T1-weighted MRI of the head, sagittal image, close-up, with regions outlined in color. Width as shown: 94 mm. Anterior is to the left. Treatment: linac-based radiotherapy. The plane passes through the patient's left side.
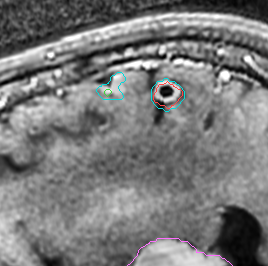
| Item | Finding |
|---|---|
| Red | the gross tumor volume (GTV) of a metastasis in the left parietal lobe |
| Yellow | the planning target volume (PTV) |
| Cyan | the combined planning target volume of several targets |
| Magenta | the planning target volume (PTV) |
| Green | the gross tumor volume (GTV) of a metastasis in the left frontal lobe |